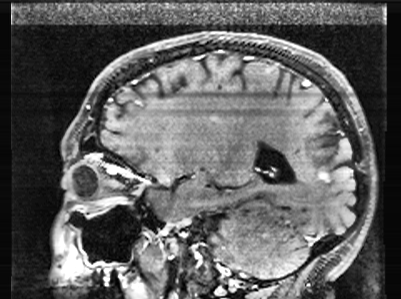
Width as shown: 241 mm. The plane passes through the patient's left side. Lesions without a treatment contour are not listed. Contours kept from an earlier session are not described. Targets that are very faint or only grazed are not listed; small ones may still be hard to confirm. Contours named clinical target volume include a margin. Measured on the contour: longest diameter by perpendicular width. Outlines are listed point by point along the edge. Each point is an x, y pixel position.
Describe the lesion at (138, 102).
A metastasis of 5 mm lies in the left frontal lobe.
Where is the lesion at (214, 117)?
On the left, a metastasis of 5 mm.
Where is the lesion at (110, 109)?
There is a metastasis in the left frontal lobe, 3 mm.
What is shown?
T1-weighted MRI of the head, sagittal image.